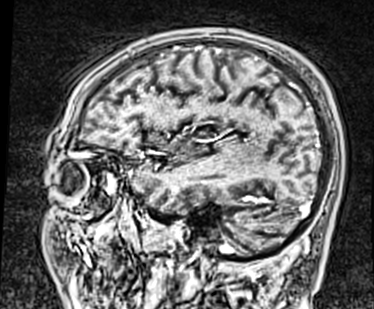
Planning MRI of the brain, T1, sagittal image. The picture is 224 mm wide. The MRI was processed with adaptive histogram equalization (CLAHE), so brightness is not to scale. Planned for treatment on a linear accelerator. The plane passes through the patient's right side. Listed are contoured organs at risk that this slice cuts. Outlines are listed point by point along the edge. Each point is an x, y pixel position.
{"right lens": "outline 56,165 62,165 62,172 60,174 59,180 55,180", "right eye": "outline 63,154 78,156 90,168 88,184 75,196 56,191 48,182 50,166"}